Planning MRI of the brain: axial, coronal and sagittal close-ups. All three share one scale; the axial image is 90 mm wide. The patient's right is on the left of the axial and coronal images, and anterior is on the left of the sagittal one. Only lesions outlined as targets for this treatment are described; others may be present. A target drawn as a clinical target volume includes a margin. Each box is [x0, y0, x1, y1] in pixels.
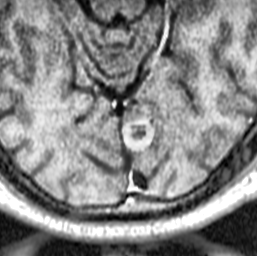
Axial: 12 mm across and 10 mm from front to back.
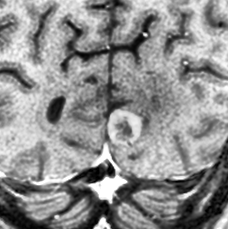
Coronal: 12 mm wide and 12 mm high, box [107, 116, 140, 151].
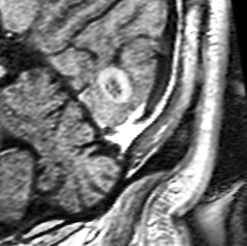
Sagittal: 11 mm from front to back and 13 mm high, box [97, 70, 130, 108].
The metastasis in the left occipital lobe measures 12 mm from side to side, 12 mm from front to back and 13 mm in height, with a volume of 0.90 mL.